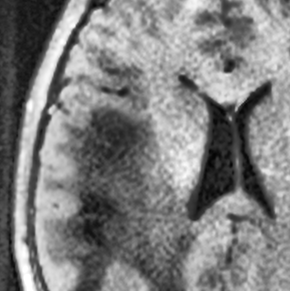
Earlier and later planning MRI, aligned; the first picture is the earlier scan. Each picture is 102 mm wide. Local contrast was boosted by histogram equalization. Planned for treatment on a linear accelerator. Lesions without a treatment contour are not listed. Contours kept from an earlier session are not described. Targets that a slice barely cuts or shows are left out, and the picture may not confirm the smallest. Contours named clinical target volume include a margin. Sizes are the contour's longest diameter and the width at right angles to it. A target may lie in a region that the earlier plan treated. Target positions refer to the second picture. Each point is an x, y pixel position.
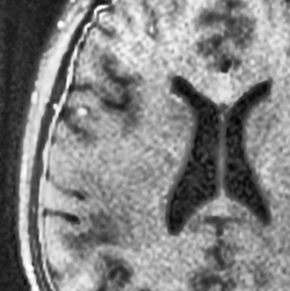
New target on the later scan: a metastasis in the right frontotemporal region, 4 mm, position (82, 111). The earlier plan had no target at this site. On the later scan a metastasis in the right frontal lobe was outlined as a new target, 4 mm, position (179, 99); the earlier plan had no target here.